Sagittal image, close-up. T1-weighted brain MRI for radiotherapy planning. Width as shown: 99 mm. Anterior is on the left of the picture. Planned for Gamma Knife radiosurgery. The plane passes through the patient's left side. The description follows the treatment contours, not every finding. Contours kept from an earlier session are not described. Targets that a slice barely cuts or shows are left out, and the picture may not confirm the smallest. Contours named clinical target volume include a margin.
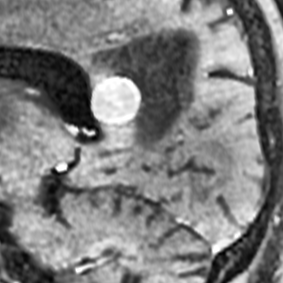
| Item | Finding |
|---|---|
| Target | tumor in or next to the ventricles, 18 x 17 mm |